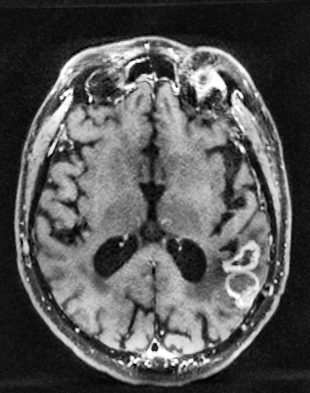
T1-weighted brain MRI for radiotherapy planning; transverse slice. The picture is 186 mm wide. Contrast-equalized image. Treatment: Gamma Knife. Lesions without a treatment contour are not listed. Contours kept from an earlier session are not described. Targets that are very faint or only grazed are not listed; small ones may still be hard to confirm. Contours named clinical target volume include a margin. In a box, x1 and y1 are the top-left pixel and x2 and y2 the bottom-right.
- A metastasis in the left parietal lobe, 18 x 12 mm: box x1=235 y1=284 x2=259 y2=310.